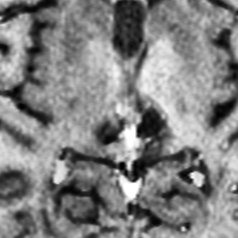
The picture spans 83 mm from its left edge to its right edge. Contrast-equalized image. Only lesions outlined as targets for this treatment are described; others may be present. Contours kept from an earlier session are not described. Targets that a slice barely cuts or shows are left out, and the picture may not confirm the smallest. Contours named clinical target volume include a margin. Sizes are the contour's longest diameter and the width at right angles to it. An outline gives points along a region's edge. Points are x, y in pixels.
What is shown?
Planning MRI of the brain, T1; axial slice, close-up.
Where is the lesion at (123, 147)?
There is a tumor, 28 x 14 mm.